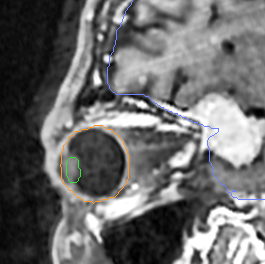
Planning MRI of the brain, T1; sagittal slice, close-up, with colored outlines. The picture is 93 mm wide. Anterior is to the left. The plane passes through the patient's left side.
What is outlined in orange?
The left eye.
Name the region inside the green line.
The left lens.
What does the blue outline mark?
The brain.